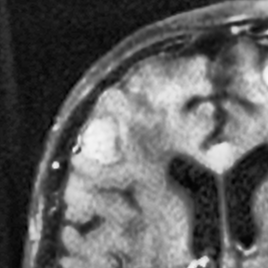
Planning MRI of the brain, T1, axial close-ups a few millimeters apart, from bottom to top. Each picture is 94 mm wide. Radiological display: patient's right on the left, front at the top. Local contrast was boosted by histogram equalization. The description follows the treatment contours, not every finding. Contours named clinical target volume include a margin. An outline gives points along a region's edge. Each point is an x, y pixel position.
Axial: 12 mm across and 14 mm from front to back, outline 96,121 108,121 116,127 118,156 112,162 100,162 84,155 87,130.
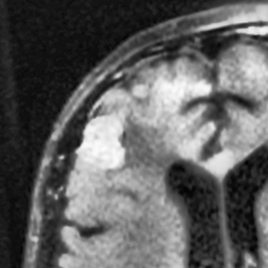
Axial: 16 mm across and 18 mm from front to back, outline 97,117 117,119 125,134 123,158 113,168 90,166 80,158 78,148 87,125.
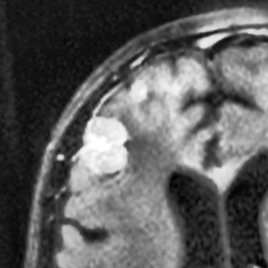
Axial: 17 mm across and 20 mm from front to back, outline 97,117 119,119 128,132 125,163 117,171 89,173 80,164 89,121.
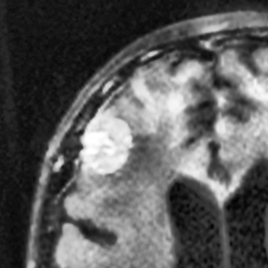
Axial: 18 mm across and 24 mm from front to back, outline 99,108 131,125 133,144 117,172 87,179 79,160 82,135.
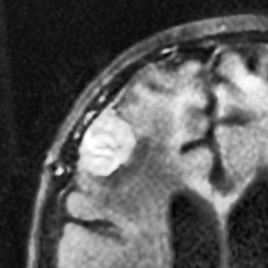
Axial: 19 mm across and 22 mm from front to back, outline 106,109 124,121 135,137 126,159 109,174 95,173 82,164 85,134.
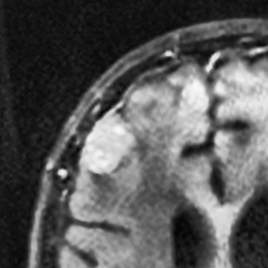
Axial: 19 mm across and 19 mm from front to back.
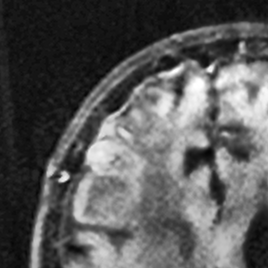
Axial: 15 mm across and 17 mm from front to back.
- Target: a metastasis in the right frontal lobe, 21 x 24 x 22 mm (transverse, anteroposterior, craniocaudal), 4.8 mL.